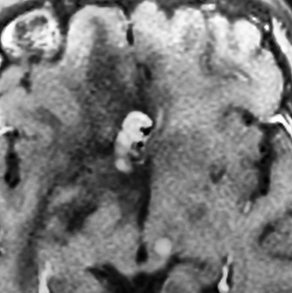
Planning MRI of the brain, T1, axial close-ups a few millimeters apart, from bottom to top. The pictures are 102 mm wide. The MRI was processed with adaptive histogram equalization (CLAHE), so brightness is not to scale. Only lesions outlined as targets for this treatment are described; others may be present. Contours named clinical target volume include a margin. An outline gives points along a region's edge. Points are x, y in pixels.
Axial: 12 mm across and 13 mm from front to back (largest piece), outline (121, 157) (124, 158) (124, 160) (128, 164) (130, 164) (131, 165) (131, 167) (133, 169) (133, 171) (130, 171) (128, 169) (125, 168) (117, 161) (117, 158) (120, 158); outline (130, 111) (146, 113) (153, 120) (153, 125) (142, 127) (140, 129) (147, 136) (146, 141) (134, 140) (130, 147) (126, 147) (119, 142) (120, 133) (124, 130) (124, 121).
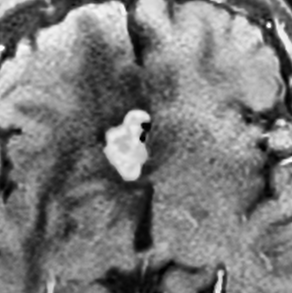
Axial: 14 mm across and 24 mm from front to back, outline (134, 110) (148, 114) (148, 120) (141, 123) (140, 133) (146, 155) (140, 165) (140, 174) (127, 178) (107, 154) (108, 133) (120, 127) (128, 113).
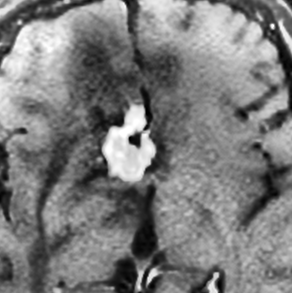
Axial: 18 mm across and 26 mm from front to back.
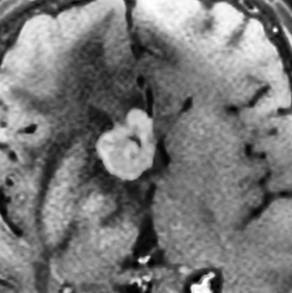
Axial: 20 mm across and 24 mm from front to back, outline (131, 110) (143, 110) (153, 120) (156, 153) (153, 165) (136, 178) (113, 173) (98, 149) (100, 137) (115, 123) (123, 124).
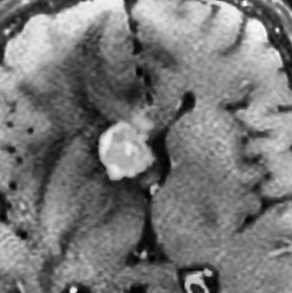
Axial: 19 mm across and 24 mm from front to back.
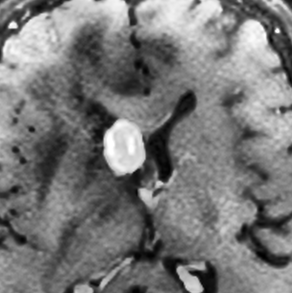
Axial: 14 mm across and 19 mm from front to back.
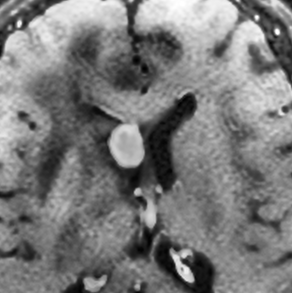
Axial: 13 mm across and 15 mm from front to back.
- The metastasis in or next to the ventricles measures 21 mm from side to side, 26 mm from front to back and 24 mm in height, with a volume of 4.9 mL.